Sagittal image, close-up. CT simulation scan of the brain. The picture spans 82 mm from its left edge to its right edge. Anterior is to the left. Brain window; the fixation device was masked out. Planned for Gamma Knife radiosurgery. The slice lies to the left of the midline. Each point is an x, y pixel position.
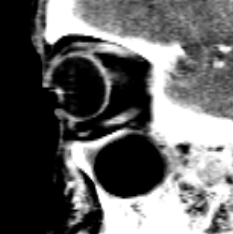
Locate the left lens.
(61, 97)